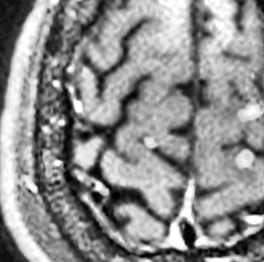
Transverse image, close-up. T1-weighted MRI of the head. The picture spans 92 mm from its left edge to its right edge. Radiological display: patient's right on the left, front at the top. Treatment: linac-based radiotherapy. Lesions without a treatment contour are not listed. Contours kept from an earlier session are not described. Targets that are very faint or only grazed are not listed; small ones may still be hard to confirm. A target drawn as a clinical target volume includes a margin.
Findings: In the right superior frontal lobe, a metastasis of 5 mm.
Impression: Metastasis in the right superior frontal lobe.